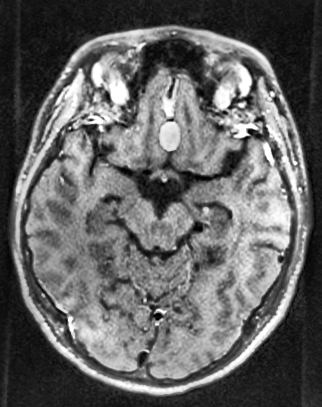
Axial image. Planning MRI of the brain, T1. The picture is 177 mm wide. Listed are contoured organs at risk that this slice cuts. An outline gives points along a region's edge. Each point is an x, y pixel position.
Findings: The brainstem is at outline 143,196 154,202 160,214 174,201 185,201 193,207 198,222 175,247 151,254 136,241 126,217 128,203. Right eye: outline 111,50 120,52 128,62 124,77 117,80 106,79 98,68 101,56. Optic chiasm: outline 152,168 166,168 168,170 170,168 177,168 182,172 182,175 184,178 180,180 177,177 166,178 163,175 157,175 153,179 150,179 149,171.